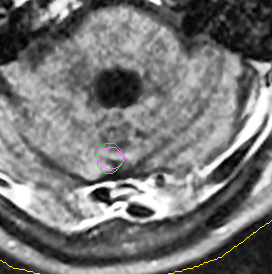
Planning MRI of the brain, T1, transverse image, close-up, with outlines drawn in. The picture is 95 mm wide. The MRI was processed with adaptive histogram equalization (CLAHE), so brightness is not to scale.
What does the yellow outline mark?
The external contour of the head.
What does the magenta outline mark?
The contour of a metastasis in the cerebellar vermis, treated in an earlier session.
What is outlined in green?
The prescription isodose surface of an earlier Gamma Knife session (18 Gy, 50% line).